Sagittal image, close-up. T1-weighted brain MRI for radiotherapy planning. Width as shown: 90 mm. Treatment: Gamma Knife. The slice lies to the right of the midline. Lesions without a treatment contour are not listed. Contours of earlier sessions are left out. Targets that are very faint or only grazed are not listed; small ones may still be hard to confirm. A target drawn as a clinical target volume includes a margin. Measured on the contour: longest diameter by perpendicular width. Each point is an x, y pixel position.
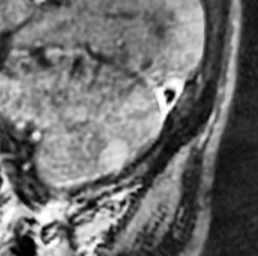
A metastasis in the right cerebellar hemisphere, 12 x 9 mm: (116, 154).